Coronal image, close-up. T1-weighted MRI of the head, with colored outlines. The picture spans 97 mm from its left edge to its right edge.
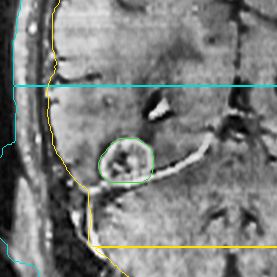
{"green": "the gross tumor volume (GTV) of a metastasis in the right temporal lobe", "cyan": "the external contour of the head", "yellow": "the brain"}